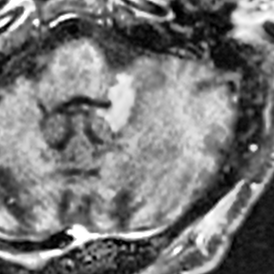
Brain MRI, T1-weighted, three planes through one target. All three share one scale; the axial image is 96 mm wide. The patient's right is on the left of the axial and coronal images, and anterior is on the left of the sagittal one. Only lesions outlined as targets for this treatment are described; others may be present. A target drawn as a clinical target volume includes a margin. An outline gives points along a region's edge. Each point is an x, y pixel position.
Axial: 13 mm across and 20 mm from front to back, outline 119,74 127,74 130,78 134,88 134,109 130,112 128,121 114,130 96,109 109,108 112,105 108,92 117,84 116,78.
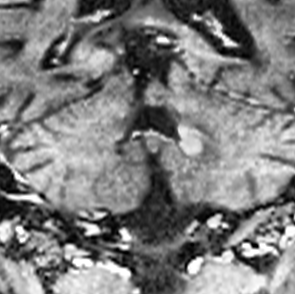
Coronal: 19 mm wide and 10 mm high.
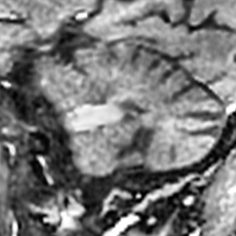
Sagittal: 23 mm from front to back and 9 mm high, outline 106,102 113,102 119,106 126,104 123,117 117,122 88,128 79,122 62,119 73,111 74,106 97,106.
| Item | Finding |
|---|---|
| Target | tumor in the left cerebellar hemisphere, 22 x 28 x 14 mm, 1.2 mL |